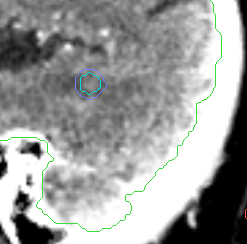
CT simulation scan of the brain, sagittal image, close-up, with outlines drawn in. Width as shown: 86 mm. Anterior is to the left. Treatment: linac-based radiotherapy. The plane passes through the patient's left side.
- Cyan: the gross tumor volume (GTV) of a metastasis in the left temporal lobe.
- Blue: the planning target volume (PTV).
- Red: the external contour of the head.
- Green: the brain.